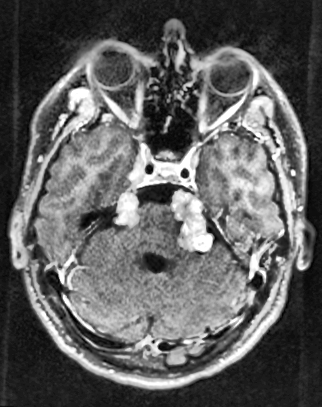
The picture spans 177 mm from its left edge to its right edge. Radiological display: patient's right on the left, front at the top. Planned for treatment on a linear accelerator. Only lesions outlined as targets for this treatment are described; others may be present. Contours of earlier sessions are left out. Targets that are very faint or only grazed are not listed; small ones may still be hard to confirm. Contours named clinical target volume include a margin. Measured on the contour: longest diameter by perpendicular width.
Findings: Axial image. T1-weighted MRI of the head. There is a tumor on the left, 37 x 24 mm.
Impression: Tumor on the left.